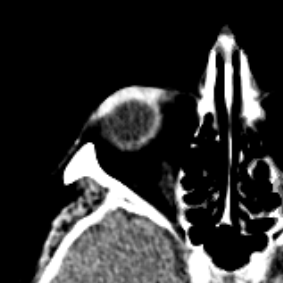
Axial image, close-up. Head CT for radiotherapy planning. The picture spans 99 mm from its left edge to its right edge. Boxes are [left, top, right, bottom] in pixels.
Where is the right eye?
box [98, 82, 168, 152]